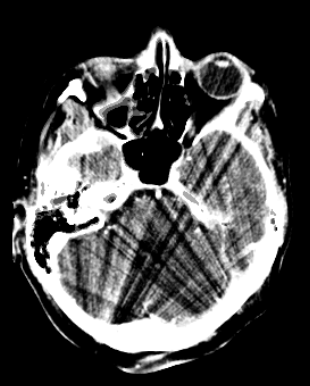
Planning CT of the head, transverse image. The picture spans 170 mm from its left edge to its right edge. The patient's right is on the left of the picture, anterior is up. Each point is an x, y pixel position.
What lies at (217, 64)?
The left lens.
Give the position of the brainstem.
(157, 217)
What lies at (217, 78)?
The left eye.
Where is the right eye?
(104, 72)